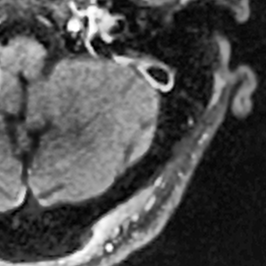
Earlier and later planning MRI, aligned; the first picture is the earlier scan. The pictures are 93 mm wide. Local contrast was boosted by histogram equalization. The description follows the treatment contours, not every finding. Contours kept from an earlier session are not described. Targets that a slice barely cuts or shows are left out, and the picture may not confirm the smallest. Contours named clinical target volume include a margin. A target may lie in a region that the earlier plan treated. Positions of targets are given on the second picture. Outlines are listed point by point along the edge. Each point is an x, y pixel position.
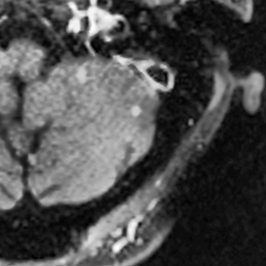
On the later scan a metastasis in the left cerebellar hemisphere was outlined as a new target, 4 mm, position outline (80, 71) (83, 71) (86, 74) (87, 76) (86, 80) (80, 80) (78, 78); the earlier plan had no target here. New target on the later scan: a metastasis in the left cerebellar hemisphere, 4 mm, position outline (139, 105) (141, 113) (137, 116) (132, 115) (132, 108). The earlier plan had no target at this site.